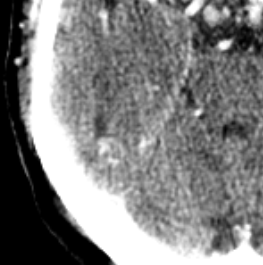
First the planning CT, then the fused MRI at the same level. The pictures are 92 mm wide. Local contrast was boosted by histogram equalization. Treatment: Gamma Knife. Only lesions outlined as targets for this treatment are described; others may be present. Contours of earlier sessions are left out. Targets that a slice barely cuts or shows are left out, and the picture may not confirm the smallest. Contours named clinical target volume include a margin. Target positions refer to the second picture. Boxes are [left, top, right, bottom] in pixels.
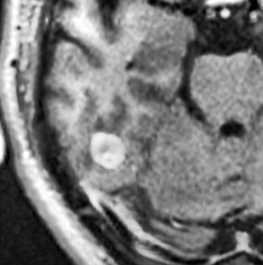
{"target": "metastasis in the right deep temporal lobe, 14 x 12 mm, box [92, 133, 125, 168]"}